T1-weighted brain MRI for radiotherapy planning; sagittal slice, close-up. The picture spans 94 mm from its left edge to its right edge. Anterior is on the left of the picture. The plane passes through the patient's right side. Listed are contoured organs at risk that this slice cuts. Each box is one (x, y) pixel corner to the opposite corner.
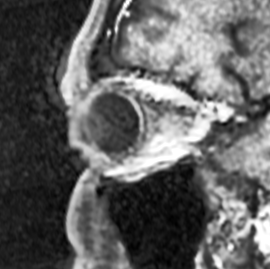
Findings: The right eye is at box (79, 87) to (154, 165). Position of the right lens: box (87, 119) to (101, 144).